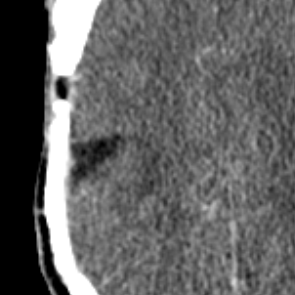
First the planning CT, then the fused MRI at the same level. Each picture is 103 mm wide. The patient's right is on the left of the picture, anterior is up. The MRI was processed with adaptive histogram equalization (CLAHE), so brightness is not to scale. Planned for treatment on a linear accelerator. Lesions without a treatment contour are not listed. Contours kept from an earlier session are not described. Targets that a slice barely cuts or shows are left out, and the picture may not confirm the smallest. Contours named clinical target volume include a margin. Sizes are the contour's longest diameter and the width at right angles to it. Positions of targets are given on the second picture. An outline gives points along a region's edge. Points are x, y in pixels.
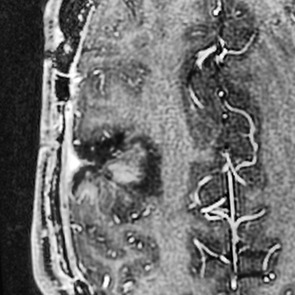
- A tumor in the right frontoparietal region, 28 x 17 mm: outline 119,151 141,151 143,179 130,199 112,210 79,206 79,179.